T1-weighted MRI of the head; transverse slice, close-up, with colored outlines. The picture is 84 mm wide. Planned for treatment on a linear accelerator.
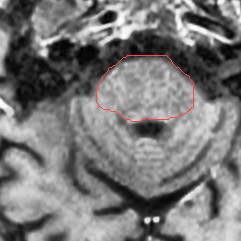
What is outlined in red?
The brainstem.